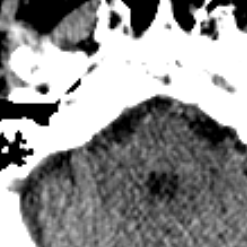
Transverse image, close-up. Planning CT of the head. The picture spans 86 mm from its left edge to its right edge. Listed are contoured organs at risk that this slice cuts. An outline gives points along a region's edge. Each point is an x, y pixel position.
The brainstem is at outline 145,112 185,115 192,127 198,128 205,142 193,169 143,174 133,169 126,157 124,133.